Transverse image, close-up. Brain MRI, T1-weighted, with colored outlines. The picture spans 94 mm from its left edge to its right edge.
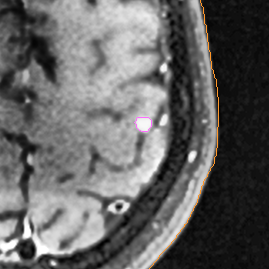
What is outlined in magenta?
The gross tumor volume (GTV) of a metastasis in the left frontoparietal region.
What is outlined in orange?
The external contour of the head.